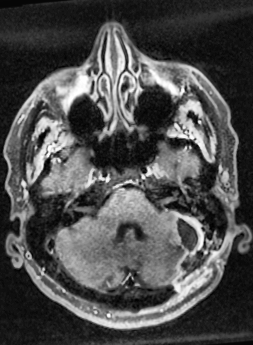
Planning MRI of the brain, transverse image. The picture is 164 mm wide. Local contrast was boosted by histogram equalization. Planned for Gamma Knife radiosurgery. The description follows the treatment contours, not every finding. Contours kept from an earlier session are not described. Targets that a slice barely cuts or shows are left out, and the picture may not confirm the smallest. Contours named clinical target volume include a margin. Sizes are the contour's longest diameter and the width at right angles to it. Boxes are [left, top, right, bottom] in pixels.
A resection cavity in the left cerebellar hemisphere, 45 x 24 mm: box [172, 212, 205, 280].